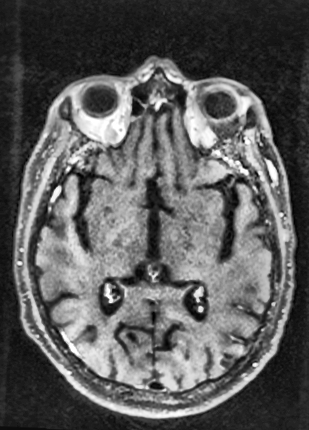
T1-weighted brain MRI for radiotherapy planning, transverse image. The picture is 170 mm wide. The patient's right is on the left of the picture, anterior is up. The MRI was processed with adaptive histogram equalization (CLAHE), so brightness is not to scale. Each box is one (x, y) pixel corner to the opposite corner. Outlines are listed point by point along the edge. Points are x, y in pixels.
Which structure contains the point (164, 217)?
The left optic tract.
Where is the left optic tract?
outline 162,215 165,215 173,220 176,220 180,224 175,224 173,222 168,222 166,220 164,220 162,218
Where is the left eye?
box (198, 88) to (237, 127)